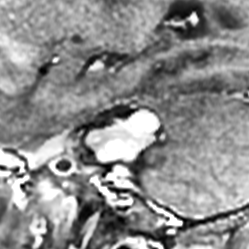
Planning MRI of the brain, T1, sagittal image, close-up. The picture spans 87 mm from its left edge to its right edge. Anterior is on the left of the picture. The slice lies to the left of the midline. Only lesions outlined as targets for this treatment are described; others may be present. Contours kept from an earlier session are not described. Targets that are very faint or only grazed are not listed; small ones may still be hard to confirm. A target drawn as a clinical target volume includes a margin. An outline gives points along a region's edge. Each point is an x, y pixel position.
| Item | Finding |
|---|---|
| Target | tumor on the left, 29 x 22 mm, outline (133, 110) (148, 111) (156, 119) (156, 133) (152, 135) (153, 142) (134, 156) (126, 170) (126, 180) (132, 186) (119, 188) (104, 179) (109, 172) (109, 164) (93, 159) (84, 138) (101, 125) |